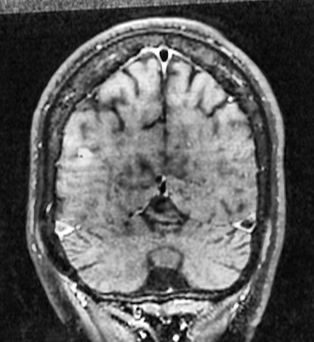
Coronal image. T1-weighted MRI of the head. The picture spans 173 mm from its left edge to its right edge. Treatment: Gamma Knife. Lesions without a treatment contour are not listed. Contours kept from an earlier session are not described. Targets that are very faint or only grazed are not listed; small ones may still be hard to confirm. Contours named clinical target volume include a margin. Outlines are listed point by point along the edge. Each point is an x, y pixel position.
A metastasis in the right temporoparietal region measures 11 x 9 mm; position: outline (87, 147) (93, 153) (91, 162) (87, 165) (80, 165) (78, 162) (78, 150) (86, 149).